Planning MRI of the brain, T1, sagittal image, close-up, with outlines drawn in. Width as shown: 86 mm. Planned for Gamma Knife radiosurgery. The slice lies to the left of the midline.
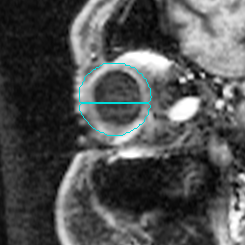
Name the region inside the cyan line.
The left eye.